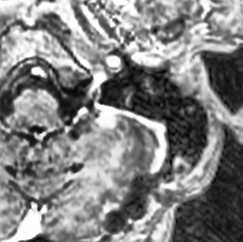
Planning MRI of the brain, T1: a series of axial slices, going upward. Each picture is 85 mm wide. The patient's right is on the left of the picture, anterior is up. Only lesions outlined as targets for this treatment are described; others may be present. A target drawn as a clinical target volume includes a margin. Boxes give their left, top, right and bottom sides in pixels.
Axial: 9 mm across and 8 mm from front to back, box left=94, top=103, right=119, bottom=127.
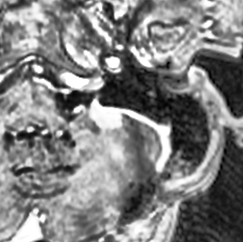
Axial: 12 mm across and 11 mm from front to back, box left=89, top=99, right=123, bottom=130.
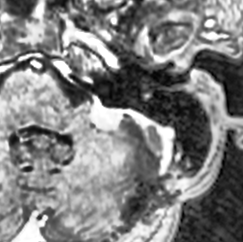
Axial: 11 mm across and 11 mm from front to back, box left=91, top=96, right=123, bottom=128.
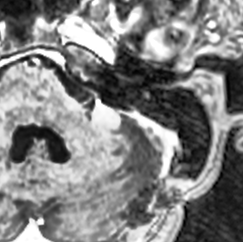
Axial: 10 mm across and 9 mm from front to back.
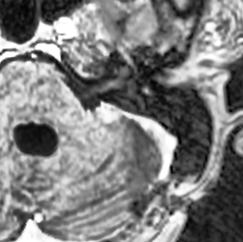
Axial: 6 mm across and 5 mm from front to back, box left=98, top=107, right=116, bottom=121.
Findings: Target: a metastasis in the left cerebellar hemisphere, 12 x 12 x 15 mm (transverse, anteroposterior, craniocaudal), 0.87 mL. It lies 3 mm from the brainstem.